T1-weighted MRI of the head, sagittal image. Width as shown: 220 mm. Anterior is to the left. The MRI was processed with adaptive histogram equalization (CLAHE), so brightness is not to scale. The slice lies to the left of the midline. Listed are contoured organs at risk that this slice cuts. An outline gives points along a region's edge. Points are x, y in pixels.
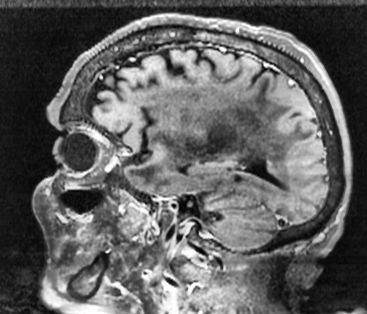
{"left eye": "outline 70,129 91,132 100,149 96,168 88,176 81,176 79,179 60,172 53,160 53,145 58,135", "left lens": "outline 63,142 68,143 70,149 70,155 69,156 65,156 64,153 62,152 62,143"}